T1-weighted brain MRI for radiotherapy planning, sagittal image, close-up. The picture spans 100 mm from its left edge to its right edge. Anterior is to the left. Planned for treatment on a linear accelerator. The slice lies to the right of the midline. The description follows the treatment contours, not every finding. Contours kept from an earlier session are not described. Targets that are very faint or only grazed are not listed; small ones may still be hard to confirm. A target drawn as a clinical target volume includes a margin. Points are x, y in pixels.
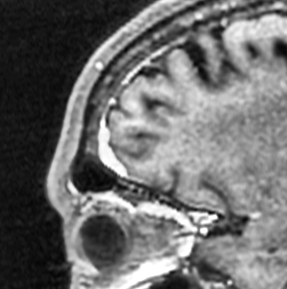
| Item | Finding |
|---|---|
| Target | metastasis in the right frontal lobe, 24 x 8 mm, (103, 151) |